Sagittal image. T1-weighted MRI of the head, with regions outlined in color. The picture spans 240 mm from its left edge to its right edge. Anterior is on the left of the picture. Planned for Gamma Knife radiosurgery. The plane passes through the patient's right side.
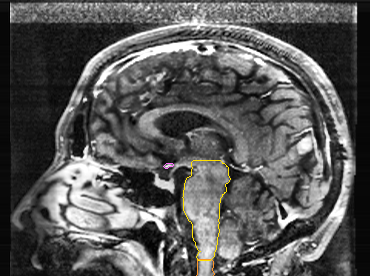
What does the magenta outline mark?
The optic chiasm.
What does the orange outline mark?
The spinal cord.
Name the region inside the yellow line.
The brainstem.